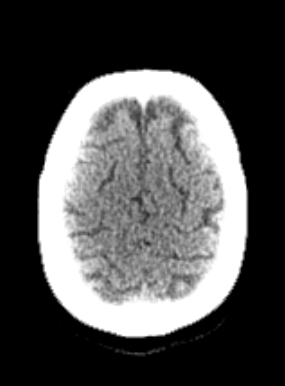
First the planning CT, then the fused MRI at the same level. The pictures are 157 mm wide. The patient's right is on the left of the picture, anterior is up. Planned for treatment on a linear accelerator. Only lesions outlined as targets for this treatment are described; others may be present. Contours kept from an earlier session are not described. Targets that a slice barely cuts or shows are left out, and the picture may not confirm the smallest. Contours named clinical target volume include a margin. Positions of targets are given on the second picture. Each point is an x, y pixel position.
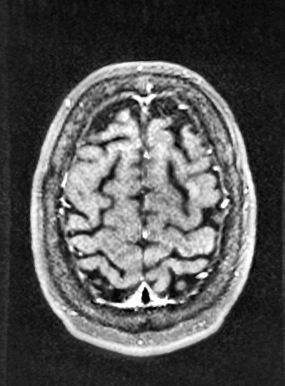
There is a metastasis in the left frontal lobe, 10 x 7 mm, at (191, 189).